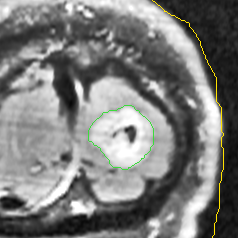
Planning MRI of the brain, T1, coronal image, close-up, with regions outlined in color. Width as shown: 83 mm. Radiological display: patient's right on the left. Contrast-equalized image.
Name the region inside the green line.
The gross tumor volume (GTV) of a metastasis in the left occipital lobe.
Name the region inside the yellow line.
The external contour of the head.